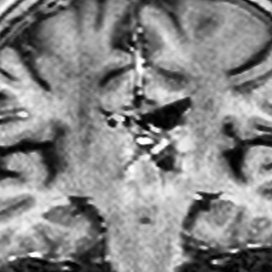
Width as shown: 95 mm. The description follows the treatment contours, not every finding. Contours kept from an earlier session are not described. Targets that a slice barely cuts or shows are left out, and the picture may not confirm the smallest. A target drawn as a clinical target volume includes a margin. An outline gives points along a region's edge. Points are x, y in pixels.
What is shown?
Planning MRI of the brain, T1, coronal image, close-up.
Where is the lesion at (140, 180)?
A tumor measures 19 x 17 mm.
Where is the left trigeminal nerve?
outline (188, 257) (190, 257) (191, 258) (191, 260) (193, 261) (192, 263) (186, 263) (185, 262) (185, 260) (186, 260)